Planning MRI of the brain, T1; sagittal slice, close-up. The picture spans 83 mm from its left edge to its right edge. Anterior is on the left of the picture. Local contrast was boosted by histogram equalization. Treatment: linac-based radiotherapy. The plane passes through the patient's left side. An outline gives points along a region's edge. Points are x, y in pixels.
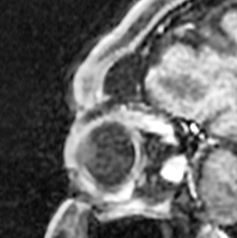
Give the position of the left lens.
outline 95,143 99,148 97,160 93,165 86,165 86,151 89,145
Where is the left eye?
outline 103,118 133,124 148,145 147,171 114,195 86,186 72,162 80,134
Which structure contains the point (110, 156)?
The left eye.